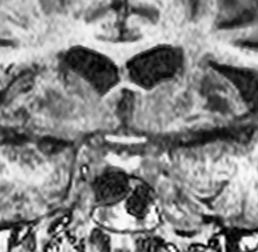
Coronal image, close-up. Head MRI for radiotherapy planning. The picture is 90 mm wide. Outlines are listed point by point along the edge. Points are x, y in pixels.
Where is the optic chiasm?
outline 136,140 143,142 144,147 143,148 101,148 101,145 115,145 118,142 134,142